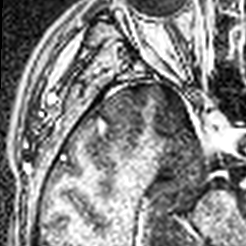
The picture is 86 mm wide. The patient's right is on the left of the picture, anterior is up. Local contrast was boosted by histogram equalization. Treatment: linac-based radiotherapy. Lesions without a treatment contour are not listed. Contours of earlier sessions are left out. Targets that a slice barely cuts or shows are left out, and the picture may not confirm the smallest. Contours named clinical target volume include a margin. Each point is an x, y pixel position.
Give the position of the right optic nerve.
(186, 49)
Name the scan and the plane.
Axial image, close-up. T1-weighted brain MRI for radiotherapy planning.
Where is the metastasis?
There is a metastasis in the right temporal lobe, 8 x 5 mm, at (105, 118).